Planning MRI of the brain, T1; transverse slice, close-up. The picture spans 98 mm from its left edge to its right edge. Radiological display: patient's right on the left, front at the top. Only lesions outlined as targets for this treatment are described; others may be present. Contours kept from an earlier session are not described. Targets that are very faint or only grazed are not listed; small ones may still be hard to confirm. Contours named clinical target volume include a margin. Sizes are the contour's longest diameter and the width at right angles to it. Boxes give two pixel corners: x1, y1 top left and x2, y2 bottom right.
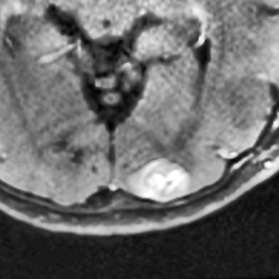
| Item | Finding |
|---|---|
| Target | metastasis in the left occipital lobe, 21 x 15 mm, box x1=132 y1=160 x2=191 y2=202 |